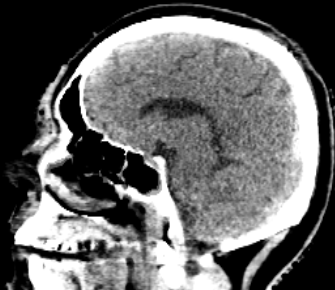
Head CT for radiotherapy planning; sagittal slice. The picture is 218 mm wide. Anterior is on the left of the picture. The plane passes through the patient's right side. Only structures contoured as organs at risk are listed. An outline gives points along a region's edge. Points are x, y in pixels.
{"brainstem": "outline 177,150 213,155 216,160 210,171 209,209 203,223 195,223 192,213 176,204 172,193 170,178"}